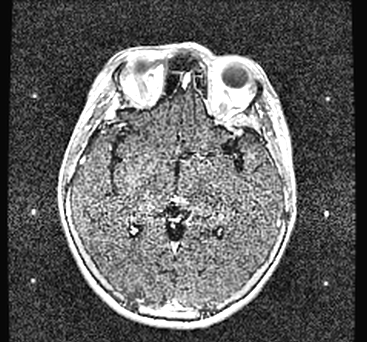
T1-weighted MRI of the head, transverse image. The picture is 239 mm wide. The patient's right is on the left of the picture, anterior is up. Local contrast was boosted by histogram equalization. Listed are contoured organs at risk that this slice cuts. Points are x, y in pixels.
Position of the left eye: (234, 76).